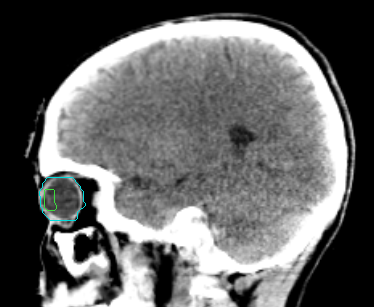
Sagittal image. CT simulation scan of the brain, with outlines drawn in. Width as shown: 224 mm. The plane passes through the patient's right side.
- Cyan: the right eye.
- Green: the right lens.